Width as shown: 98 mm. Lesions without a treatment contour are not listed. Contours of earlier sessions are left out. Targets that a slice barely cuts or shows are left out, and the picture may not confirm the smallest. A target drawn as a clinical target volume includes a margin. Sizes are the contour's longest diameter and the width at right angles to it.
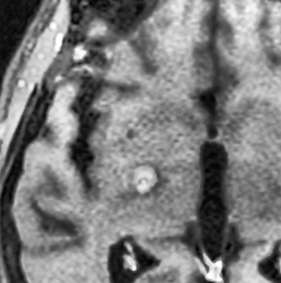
- T1-weighted brain MRI for radiotherapy planning; transverse slice, close-up.
- A metastasis of 10 x 8 mm lies in the right thalamus.